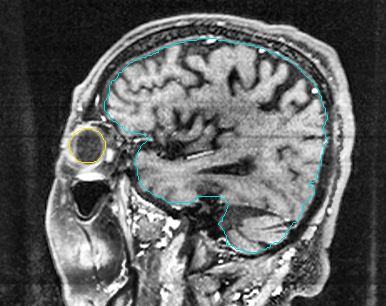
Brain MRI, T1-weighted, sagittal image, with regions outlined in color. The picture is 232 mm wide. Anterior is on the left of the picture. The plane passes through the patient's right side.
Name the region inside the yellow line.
The right eye.
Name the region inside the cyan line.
The brain.